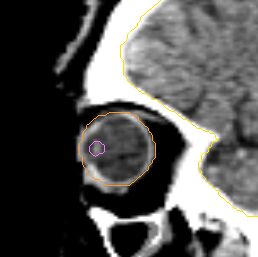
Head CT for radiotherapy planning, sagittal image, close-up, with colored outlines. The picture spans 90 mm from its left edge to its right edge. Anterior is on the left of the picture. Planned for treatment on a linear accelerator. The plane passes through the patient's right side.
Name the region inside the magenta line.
The right lens.
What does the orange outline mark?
The right eye.
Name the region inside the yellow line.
The brain.